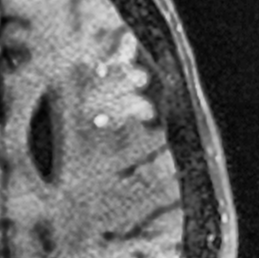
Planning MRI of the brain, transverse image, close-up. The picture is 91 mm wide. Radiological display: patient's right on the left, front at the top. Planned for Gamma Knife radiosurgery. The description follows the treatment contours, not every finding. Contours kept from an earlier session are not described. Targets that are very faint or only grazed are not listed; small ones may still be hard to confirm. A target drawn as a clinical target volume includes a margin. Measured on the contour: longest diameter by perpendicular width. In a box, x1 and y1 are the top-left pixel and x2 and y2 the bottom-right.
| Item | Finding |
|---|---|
| Target | metastasis in the left frontal lobe, 4 mm, box x1=97 y1=119 x2=107 y2=127 |